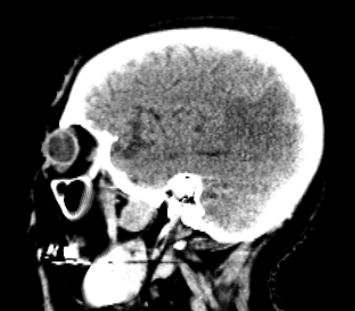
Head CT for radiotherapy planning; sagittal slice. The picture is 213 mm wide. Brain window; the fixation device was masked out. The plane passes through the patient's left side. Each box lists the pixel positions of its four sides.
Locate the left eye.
box left=43, top=130, right=79, bottom=165